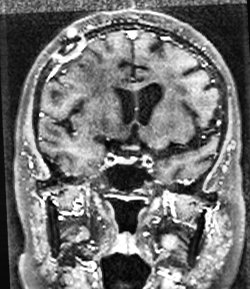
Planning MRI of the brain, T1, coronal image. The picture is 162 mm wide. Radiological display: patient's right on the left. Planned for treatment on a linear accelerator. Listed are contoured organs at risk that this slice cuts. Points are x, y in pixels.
The optic chiasm is at (135, 148).